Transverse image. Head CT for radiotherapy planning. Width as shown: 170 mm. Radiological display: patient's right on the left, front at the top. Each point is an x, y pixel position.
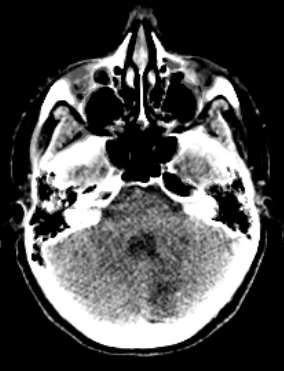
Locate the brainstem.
(136, 216)